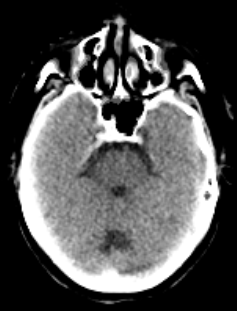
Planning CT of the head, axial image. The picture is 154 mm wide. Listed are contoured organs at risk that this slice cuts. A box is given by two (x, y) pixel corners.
Brainstem: box (94, 149)-(146, 185).